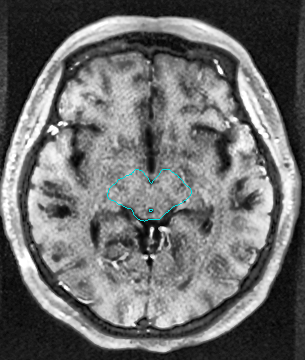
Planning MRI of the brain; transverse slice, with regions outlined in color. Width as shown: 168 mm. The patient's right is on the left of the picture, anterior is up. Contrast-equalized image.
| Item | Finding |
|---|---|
| Cyan | the brainstem |